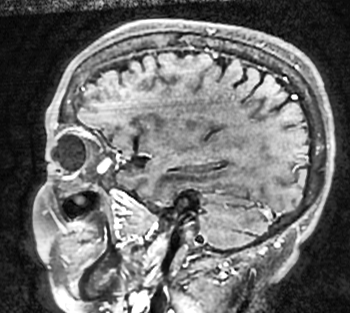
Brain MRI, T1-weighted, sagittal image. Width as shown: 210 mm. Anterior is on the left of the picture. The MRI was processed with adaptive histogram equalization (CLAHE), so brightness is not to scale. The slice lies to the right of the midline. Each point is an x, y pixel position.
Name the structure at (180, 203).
The right cochlea.
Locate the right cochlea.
(180, 203)
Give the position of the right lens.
(60, 150)